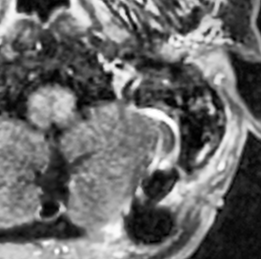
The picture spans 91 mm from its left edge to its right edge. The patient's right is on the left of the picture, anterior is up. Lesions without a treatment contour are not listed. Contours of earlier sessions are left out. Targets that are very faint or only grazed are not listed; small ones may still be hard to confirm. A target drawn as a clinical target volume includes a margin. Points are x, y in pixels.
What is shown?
Planning MRI of the brain, axial image, close-up.
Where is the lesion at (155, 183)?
A surgical cavity of 30 x 15 mm lies in the left cerebellar hemisphere.